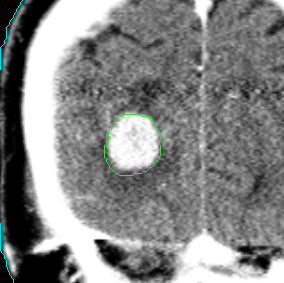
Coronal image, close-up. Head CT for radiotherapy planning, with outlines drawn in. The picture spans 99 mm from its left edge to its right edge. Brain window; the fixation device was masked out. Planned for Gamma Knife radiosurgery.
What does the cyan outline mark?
The external contour of the head.
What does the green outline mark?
The gross tumor volume (GTV) of a metastasis in the right parieto-occipital region.